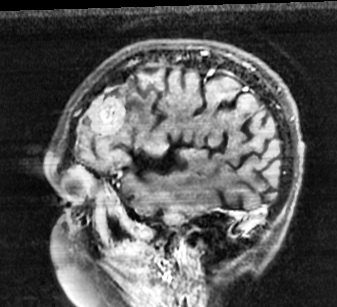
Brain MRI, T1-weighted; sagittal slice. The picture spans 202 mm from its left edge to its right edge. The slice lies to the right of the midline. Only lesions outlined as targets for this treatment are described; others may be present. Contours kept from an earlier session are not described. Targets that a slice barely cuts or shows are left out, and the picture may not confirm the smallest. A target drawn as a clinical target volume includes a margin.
A metastasis in the right frontal lobe measures 24 x 22 mm.